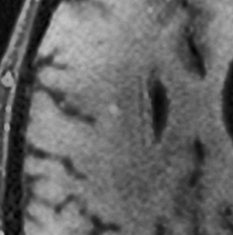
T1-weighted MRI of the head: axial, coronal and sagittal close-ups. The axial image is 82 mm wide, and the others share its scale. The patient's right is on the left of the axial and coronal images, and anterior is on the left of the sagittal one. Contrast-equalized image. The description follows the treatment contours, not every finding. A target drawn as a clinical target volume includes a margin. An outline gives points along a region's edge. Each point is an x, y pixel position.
Axial: 2 mm across and 3 mm from front to back, outline 112,104 117,107 116,114 109,111.
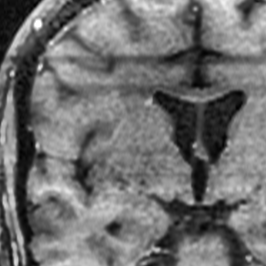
Coronal: 2 mm wide and 2 mm high, outline 113,90 118,90 118,96 111,95.
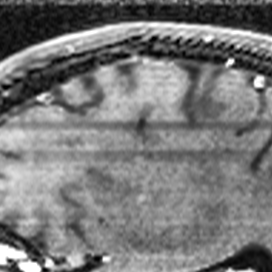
Sagittal: 3 mm from front to back and 2 mm high.
{"target": "metastasis in the right frontal lobe, 2 x 3 x 2 mm, 0.010 mL"}